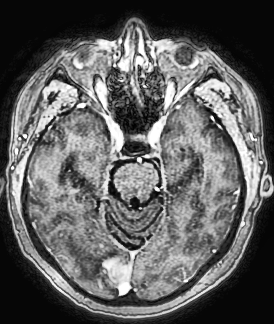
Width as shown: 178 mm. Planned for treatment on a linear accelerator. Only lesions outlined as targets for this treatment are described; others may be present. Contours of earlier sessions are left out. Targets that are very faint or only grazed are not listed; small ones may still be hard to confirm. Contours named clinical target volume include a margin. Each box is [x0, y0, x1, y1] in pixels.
{"study": "Brain MRI, T1-weighted; axial slice", "target": "metastasis in the right parieto-occipital region, 21 mm, box [102, 258, 131, 289]"}